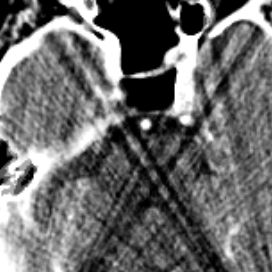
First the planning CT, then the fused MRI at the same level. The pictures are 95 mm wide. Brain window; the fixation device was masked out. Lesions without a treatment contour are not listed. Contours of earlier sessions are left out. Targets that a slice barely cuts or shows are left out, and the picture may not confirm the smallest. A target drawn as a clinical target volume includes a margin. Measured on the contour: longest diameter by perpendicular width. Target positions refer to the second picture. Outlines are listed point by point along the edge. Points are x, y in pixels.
Position of the brainstem: outline (134, 134) (163, 134) (186, 145) (195, 162) (193, 184) (160, 206) (102, 190) (100, 163).
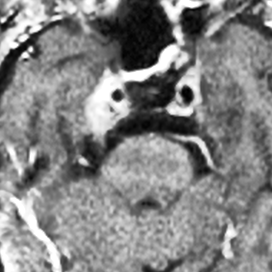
- A tumor at the right skull base measures 20 x 16 mm; position: outline (106, 76) (119, 80) (114, 98) (128, 107) (130, 114) (114, 128) (97, 132) (87, 124) (85, 107) (94, 89).